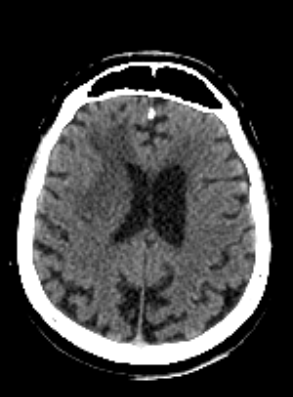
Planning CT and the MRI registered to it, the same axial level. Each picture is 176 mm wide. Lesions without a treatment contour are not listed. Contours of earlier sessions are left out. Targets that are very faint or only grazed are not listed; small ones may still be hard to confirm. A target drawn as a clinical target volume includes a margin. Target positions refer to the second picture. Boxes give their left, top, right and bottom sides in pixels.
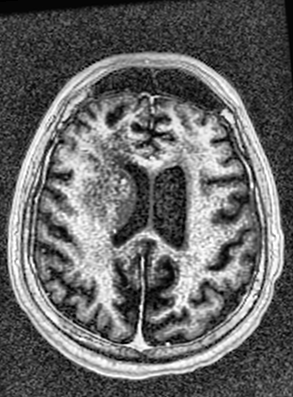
Findings: There is a clinical target volume on the right, 70 x 36 mm, at box left=76, top=117, right=138, bottom=232.